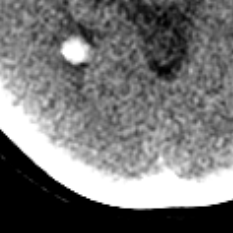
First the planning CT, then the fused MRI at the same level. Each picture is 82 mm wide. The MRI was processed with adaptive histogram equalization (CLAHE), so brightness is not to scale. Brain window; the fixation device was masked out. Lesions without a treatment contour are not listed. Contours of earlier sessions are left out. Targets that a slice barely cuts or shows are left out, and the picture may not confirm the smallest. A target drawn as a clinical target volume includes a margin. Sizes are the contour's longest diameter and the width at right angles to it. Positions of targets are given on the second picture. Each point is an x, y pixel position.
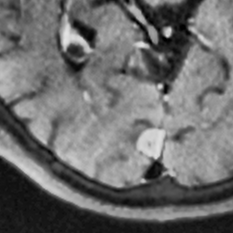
A metastasis in the right occipital lobe, 11 mm: (149, 142).